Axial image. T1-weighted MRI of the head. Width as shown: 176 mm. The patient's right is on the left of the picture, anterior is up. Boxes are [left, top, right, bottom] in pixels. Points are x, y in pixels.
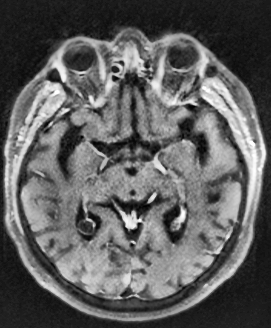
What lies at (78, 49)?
The right lens.
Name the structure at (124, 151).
The right optic tract.
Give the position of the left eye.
box [162, 38, 200, 75]
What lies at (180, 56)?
The left eye.
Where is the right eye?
box [60, 41, 99, 77]